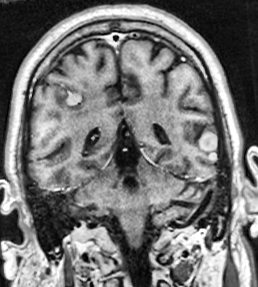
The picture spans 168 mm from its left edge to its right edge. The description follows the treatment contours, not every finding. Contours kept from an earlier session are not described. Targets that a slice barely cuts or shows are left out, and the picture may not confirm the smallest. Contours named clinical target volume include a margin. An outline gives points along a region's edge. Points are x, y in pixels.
Findings: Coronal image. Planning MRI of the brain. A metastasis in the left posterior temporal lobe measures 13 x 12 mm; position: outline (208, 131) (217, 137) (217, 146) (214, 151) (206, 151) (202, 149) (200, 145) (201, 137). There is a metastasis in the left posterior temporal lobe, 7 mm, at outline (212, 152) (218, 153) (218, 160) (210, 160) (209, 155).
Impression: 2 targets described on this slice.